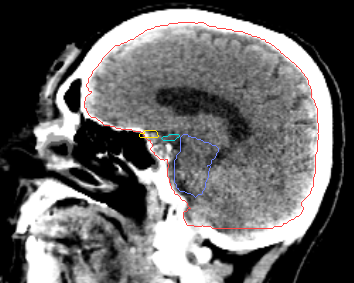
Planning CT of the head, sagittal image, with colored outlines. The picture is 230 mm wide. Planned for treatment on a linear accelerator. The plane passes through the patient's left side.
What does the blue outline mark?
The brainstem.
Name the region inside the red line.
The brain.
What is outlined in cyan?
The optic chiasm.
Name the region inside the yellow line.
The left optic nerve.